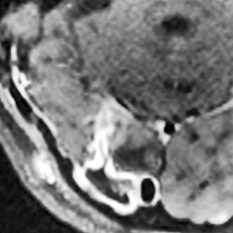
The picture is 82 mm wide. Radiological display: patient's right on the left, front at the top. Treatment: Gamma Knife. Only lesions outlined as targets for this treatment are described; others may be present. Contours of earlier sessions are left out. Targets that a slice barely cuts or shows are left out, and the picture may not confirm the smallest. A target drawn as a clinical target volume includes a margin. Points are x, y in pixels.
T1-weighted MRI of the head, transverse image, close-up. There is a surgical cavity on the right, 39 x 23 mm, at (102, 159). There is a metastasis in the left occipital region, 7 x 4 mm, at (222, 217).